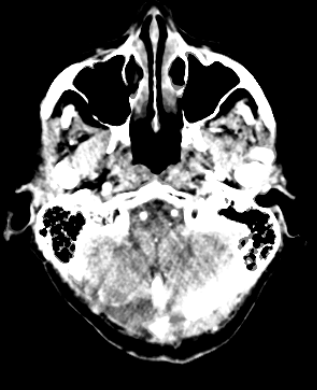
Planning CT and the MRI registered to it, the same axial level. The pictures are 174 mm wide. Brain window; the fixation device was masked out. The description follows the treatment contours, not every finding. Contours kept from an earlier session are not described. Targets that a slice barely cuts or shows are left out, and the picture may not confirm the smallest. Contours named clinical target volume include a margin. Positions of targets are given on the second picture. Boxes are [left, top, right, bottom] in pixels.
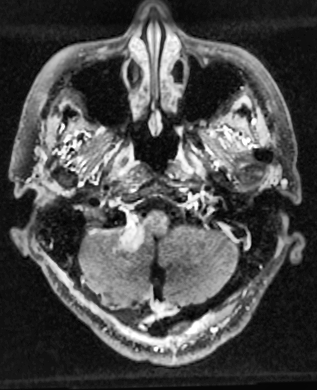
A surgical cavity in the right posterior fossa measures 22 x 14 mm; position: box [120, 213, 146, 252].